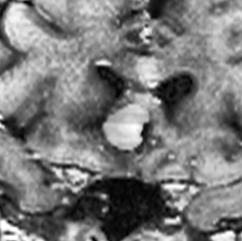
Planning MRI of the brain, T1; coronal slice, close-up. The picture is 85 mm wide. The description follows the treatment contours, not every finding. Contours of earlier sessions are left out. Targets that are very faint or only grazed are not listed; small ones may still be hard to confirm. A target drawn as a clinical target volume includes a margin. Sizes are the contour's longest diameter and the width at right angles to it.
- A metastasis in the corpus callosum measures 19 x 15 mm.